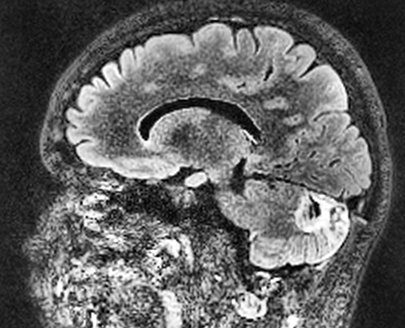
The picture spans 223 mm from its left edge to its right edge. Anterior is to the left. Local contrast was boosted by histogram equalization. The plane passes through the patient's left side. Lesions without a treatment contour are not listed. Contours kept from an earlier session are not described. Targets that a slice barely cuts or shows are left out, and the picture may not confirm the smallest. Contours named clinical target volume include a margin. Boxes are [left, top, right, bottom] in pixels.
Findings: Planning MRI of the brain; sagittal slice. There is a resection cavity in the left posterior fossa, 36 x 28 mm, at box [296, 183, 353, 234].
Impression: Resection cavity in the left posterior fossa.